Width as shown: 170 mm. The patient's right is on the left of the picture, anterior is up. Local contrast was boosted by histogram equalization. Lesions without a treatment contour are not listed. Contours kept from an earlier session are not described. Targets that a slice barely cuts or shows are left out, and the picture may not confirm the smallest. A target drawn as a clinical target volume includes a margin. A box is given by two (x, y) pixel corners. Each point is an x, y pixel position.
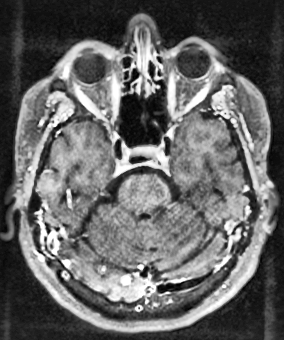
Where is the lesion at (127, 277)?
There is a metastasis in the right occipital lobe, 8 x 6 mm.
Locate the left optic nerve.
box (180, 80)-(191, 106)
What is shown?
T1-weighted brain MRI for radiotherapy planning; transverse slice.
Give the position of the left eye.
box (173, 38)-(219, 84)